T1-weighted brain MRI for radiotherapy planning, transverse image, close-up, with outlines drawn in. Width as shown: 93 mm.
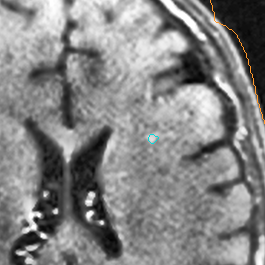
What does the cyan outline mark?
The gross tumor volume (GTV) of a metastasis in the left frontal lobe.
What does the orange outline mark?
The external contour of the head.